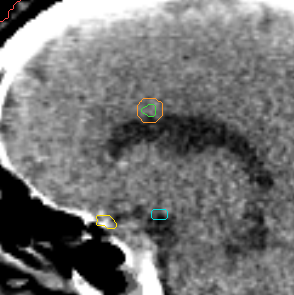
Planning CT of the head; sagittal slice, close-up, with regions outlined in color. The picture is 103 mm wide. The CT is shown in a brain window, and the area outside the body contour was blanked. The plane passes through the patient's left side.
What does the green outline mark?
The gross tumor volume (GTV) of a metastasis in or next to the ventricles.
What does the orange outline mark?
The planning target volume (PTV).
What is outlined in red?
The external contour of the head.
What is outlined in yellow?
The left optic nerve.
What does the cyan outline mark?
The left optic tract.